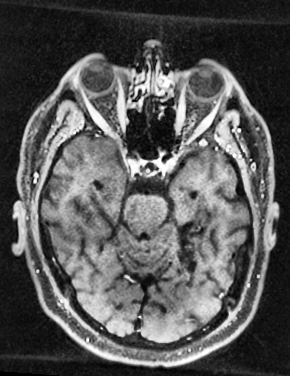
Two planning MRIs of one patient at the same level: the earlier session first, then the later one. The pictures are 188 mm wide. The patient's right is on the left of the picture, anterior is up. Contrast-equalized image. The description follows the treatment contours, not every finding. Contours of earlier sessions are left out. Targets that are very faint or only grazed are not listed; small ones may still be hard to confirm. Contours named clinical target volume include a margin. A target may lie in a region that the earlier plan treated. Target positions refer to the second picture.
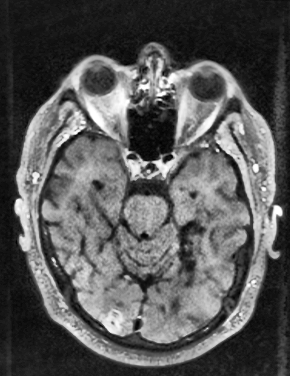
New target on the later scan: a metastasis in the right occipital lobe, 18 x 16 mm. The earlier plan had no target at this site.